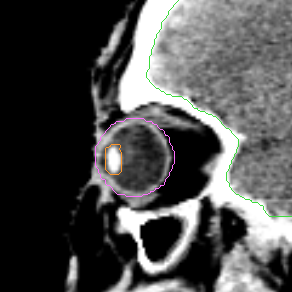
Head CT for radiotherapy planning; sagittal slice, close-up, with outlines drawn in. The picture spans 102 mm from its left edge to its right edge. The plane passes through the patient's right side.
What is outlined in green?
The brain.
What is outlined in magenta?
The right eye.
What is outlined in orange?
The right lens.